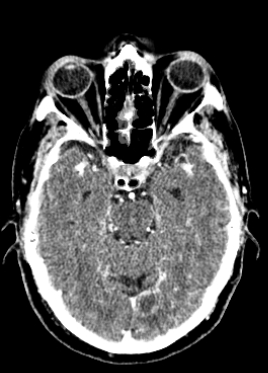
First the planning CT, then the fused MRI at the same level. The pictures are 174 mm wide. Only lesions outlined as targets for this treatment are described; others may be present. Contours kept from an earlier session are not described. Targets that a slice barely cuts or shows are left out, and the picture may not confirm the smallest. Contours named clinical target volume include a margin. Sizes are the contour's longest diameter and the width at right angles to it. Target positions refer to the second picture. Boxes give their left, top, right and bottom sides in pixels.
Brainstem: box left=109, top=198, right=155, bottom=242.
Position of the left eye: box left=157, top=48, right=204, bottom=94.
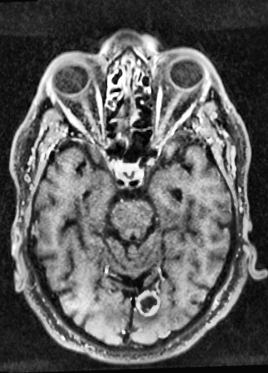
Findings: There is a metastasis on the left, 18 x 17 mm, at box left=136, top=291, right=161, bottom=317.